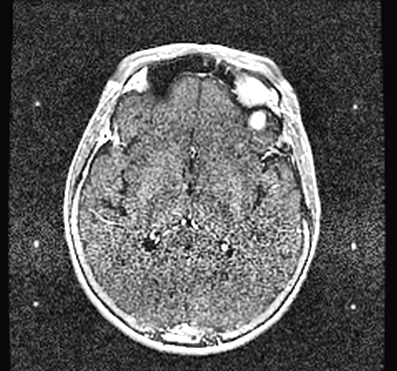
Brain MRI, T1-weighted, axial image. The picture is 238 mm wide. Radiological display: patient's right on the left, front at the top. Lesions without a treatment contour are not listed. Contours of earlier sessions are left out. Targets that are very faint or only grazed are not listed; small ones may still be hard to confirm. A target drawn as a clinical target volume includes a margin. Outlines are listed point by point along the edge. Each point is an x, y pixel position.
A metastasis on the left, 4 mm: outline 237,301 240,302 239,308 236,307. A metastasis on the left, 4 mm: outline 238,143 243,143 245,145 243,148 238,148. A metastasis on the left, 13 x 12 mm: outline 258,110 266,113 266,126 263,131 252,130 248,126 248,117.